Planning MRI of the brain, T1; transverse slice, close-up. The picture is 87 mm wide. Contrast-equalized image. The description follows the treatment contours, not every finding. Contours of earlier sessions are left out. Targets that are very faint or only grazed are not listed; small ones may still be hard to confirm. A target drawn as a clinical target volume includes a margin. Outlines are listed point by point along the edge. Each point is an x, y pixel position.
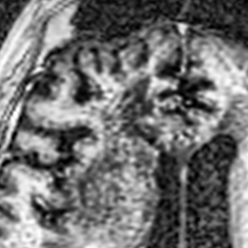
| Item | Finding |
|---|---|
| Target | clinical target volume on the right, 63 x 33 mm, outline (141, 65) (166, 124) (153, 145) (156, 216) (142, 246) (91, 237) (72, 215) (76, 170) (92, 148) (92, 105) (107, 86) |